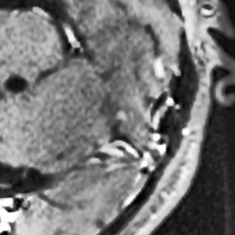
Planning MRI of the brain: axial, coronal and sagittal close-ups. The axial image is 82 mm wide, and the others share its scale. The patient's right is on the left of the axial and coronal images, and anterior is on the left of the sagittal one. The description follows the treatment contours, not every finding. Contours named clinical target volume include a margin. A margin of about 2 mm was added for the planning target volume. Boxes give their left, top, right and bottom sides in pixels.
Axial: 4 mm across and 3 mm from front to back, box left=116, top=111, right=127, bottom=119.
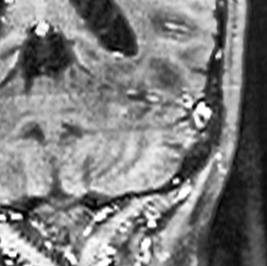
Coronal: 3 mm wide and 2 mm high, box left=149, top=99, right=159, bottom=105.
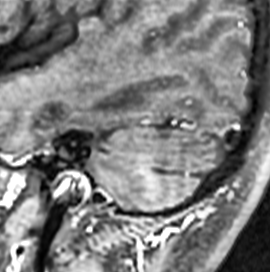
Sagittal: 3 mm from front to back and 2 mm high, box left=141, top=122, right=149, bottom=128.
The metastasis on the left measures 4 mm from side to side, 3 mm from front to back and 2 mm in height, with a volume of 0.011 mL.